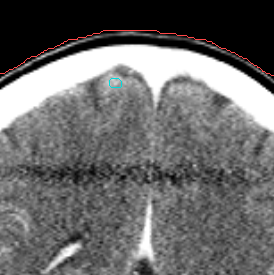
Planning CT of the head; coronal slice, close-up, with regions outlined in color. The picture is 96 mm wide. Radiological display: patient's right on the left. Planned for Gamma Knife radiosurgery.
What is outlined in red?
The external contour of the head.
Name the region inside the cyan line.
The gross tumor volume (GTV) of a metastasis in the right frontoparietal region.